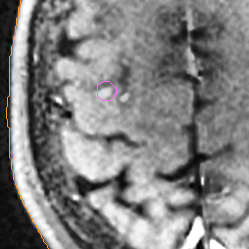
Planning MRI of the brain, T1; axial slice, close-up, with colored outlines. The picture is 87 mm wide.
- Magenta: the prescription isodose surface of an earlier Gamma Knife session (20 Gy, 93% line).
- Orange: the external contour of the head.